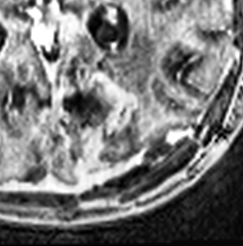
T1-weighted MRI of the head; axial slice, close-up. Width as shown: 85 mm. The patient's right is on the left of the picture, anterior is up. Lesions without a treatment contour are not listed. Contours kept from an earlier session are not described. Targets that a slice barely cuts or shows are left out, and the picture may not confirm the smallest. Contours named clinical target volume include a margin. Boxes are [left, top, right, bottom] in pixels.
A clinical target volume around a surgical cavity in the left parieto-occipital region measures 38 x 29 mm; position: box [58, 61, 135, 167].